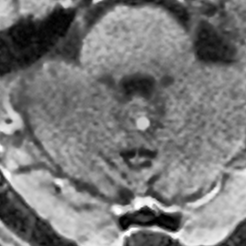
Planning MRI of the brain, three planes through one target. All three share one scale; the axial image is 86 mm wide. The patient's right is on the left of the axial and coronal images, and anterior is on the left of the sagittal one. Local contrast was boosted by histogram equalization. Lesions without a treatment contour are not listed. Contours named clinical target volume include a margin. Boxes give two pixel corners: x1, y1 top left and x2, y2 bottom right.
Axial: 5 mm across and 4 mm from front to back.
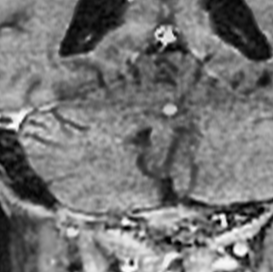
Coronal: 4 mm wide and 3 mm high, box x1=165 y1=105 x2=177 y2=114.
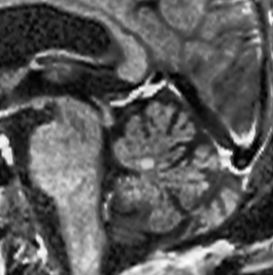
Sagittal: 5 mm from front to back and 3 mm high.
- The metastasis in the cerebellum measures 5 mm from side to side, 5 mm from front to back and 3 mm in height, with a volume of 0.04 mL.